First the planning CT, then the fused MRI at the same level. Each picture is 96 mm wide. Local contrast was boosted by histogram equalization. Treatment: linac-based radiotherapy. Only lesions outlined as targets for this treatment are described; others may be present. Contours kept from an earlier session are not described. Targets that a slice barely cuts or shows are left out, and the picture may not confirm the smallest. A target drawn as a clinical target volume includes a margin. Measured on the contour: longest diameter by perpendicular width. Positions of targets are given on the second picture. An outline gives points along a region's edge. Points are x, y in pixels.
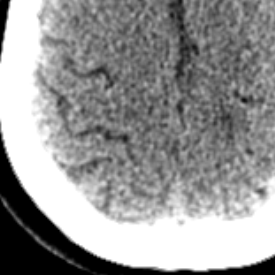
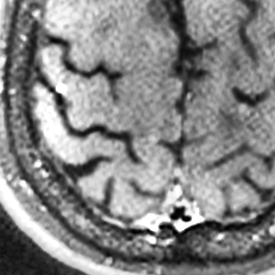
Findings: A metastasis in the right frontal lobe measures 4 mm; position: outline 150,136 157,136 155,146 147,142.